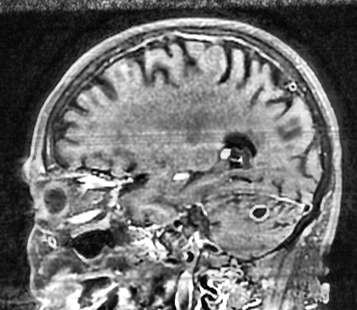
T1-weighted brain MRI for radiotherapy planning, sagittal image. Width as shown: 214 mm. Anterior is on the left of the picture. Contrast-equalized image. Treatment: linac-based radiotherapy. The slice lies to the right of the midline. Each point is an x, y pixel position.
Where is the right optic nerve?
(91, 197)
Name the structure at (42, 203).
The right lens.
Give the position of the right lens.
(42, 203)